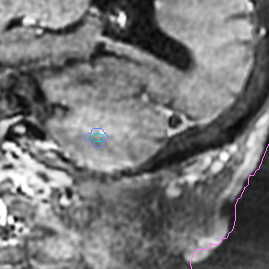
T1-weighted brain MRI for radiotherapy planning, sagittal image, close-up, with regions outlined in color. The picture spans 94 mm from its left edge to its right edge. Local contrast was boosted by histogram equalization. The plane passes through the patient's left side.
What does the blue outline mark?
The planning target volume (PTV).
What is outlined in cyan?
The gross tumor volume (GTV) of a metastasis in the left cerebellar hemisphere.
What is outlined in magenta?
The external contour of the head.